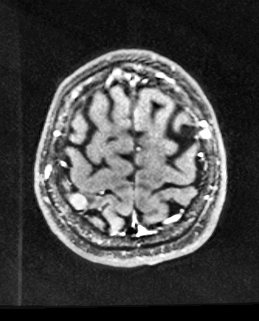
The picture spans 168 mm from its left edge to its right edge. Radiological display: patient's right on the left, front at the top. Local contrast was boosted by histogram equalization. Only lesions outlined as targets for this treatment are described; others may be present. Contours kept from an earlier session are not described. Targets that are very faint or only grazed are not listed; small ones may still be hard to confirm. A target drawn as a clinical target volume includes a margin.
Findings: T1-weighted MRI of the head, axial image. In the right parietal lobe, a metastasis of 12 x 11 mm.
Impression: Metastasis in the right parietal lobe.